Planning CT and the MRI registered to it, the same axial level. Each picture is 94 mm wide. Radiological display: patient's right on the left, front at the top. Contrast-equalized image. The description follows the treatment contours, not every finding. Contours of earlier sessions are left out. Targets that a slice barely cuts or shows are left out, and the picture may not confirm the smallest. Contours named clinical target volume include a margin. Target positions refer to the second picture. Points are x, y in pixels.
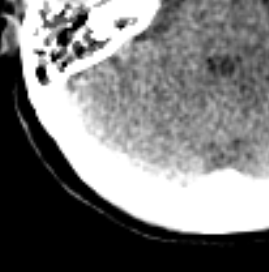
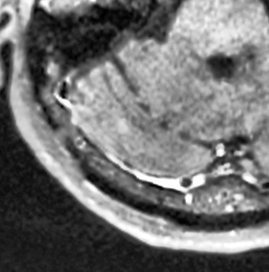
- There is a metastasis in the right cerebellar hemisphere, 8 x 7 mm, at (125, 125).